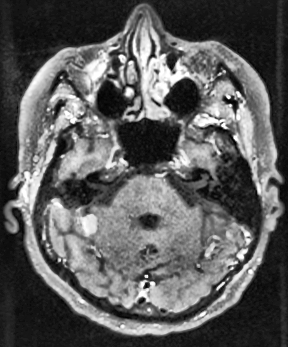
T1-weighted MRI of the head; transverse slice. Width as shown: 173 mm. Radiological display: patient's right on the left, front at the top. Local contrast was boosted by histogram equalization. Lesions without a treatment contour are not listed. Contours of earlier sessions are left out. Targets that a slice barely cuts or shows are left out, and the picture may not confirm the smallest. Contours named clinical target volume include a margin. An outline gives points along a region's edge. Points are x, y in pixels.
{"target": "metastasis in the right cerebellar hemisphere, 14 mm", "brainstem": "outline 151,174 162,176 171,187 169,205 161,212 137,212 120,198 120,190 134,176"}